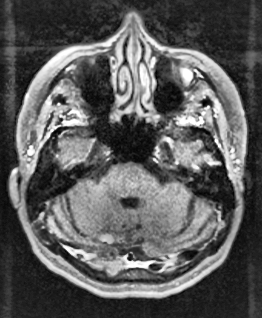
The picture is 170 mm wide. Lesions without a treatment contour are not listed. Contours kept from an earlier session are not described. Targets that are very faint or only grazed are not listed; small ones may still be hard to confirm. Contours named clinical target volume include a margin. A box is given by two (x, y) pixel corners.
- T1-weighted MRI of the head, transverse image.
- A metastasis in the right cerebellar hemisphere measures 8 x 6 mm; position: box (101, 234)-(112, 244).